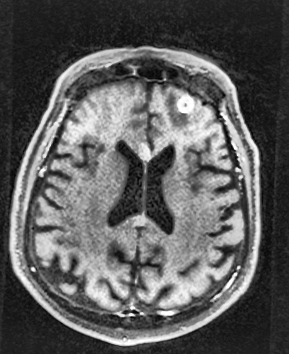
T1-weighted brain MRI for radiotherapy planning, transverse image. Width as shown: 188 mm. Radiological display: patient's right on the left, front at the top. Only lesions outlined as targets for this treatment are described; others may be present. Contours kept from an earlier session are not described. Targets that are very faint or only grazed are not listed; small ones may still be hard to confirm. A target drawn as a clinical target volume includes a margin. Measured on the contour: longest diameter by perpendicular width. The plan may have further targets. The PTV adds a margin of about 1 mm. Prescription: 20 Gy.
There is a metastasis in the left frontal lobe, 13 x 11 mm.
Findings: One target was outlined. The metastasis in the left frontal lobe measures 12 mm from side to side, 11 mm from front to back and 12 mm in height, with a volume of 0.65 mL.